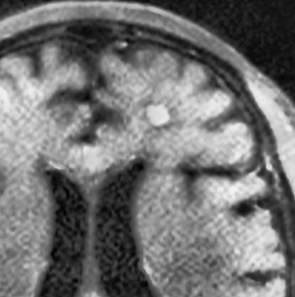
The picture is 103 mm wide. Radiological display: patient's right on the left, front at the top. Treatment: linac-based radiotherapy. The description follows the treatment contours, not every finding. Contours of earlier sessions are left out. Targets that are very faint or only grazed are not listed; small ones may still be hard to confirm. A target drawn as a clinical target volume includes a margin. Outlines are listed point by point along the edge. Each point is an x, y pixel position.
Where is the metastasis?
There is a metastasis in the left frontal lobe, 8 mm, at outline 156,103 163,103 168,110 168,120 163,125 153,125 148,115 148,109.
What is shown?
Planning MRI of the brain, T1, axial image, close-up.